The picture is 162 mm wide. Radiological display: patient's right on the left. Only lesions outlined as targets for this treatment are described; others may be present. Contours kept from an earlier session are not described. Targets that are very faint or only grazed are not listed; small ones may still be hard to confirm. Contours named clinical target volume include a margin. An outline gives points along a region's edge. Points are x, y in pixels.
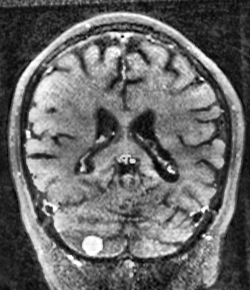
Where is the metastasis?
A metastasis in the right cerebellar hemisphere measures 15 x 14 mm; position: outline 88,235 94,235 95,237 101,238 102,240 102,251 96,257 87,255 87,253 83,250 84,239.
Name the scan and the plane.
T1-weighted brain MRI for radiotherapy planning, coronal image.